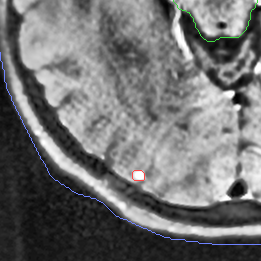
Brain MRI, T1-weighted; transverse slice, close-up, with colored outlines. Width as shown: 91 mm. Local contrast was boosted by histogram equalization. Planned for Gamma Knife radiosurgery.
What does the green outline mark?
The brainstem.
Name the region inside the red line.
The gross tumor volume (GTV) of a metastasis in the right occipital lobe.
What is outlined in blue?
The external contour of the head.